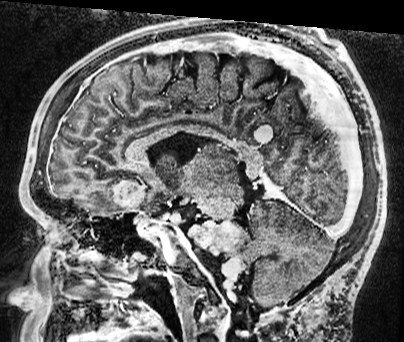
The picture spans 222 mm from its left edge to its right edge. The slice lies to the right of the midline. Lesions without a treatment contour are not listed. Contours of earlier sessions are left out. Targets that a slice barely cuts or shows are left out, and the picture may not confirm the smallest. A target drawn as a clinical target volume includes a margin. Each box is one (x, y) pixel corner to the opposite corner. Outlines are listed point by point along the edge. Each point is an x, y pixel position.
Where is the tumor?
A tumor on the right, 66 x 36 mm: outline 170,216 180,216 180,227 185,230 209,219 226,219 236,225 240,231 236,253 252,276 224,289 223,280 216,274 220,266 214,254 194,246 190,252 163,252 143,240 141,229.
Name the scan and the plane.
Brain MRI, T1-weighted, sagittal image.
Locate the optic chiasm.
box (135, 212) to (148, 221)